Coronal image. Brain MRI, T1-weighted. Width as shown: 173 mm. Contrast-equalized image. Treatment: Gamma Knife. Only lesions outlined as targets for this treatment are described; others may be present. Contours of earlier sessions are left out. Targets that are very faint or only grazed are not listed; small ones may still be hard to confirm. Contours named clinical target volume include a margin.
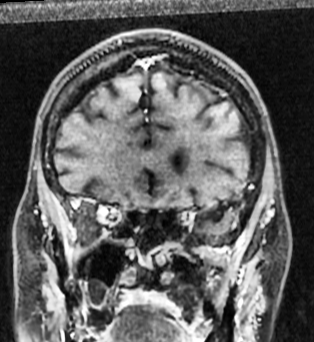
There is a metastasis in the right frontal lobe, 9 mm.